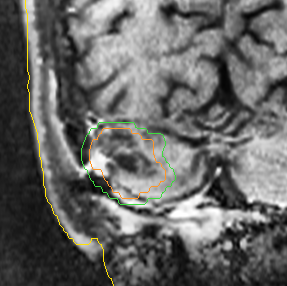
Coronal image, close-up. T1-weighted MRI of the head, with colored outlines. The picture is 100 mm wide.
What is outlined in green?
The planning target volume (PTV).
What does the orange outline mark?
The target contour of a surgical cavity in the right cerebellar hemisphere.
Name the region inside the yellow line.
The external contour of the head.